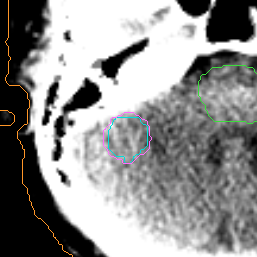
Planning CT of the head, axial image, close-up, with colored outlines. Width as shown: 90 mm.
- Cyan: the gross tumor volume (GTV) of a metastasis in the right cerebellar hemisphere.
- Magenta: the planning target volume (PTV).
- Green: the brainstem.
- Orange: the external contour of the head.